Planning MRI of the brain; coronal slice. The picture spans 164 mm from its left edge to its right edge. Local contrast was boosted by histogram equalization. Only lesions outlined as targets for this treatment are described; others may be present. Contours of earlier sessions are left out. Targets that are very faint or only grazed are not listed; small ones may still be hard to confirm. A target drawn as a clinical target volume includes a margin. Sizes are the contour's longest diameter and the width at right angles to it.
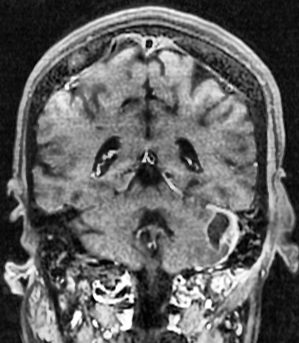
A surgical cavity of 25 x 22 mm lies in the left cerebellar hemisphere.